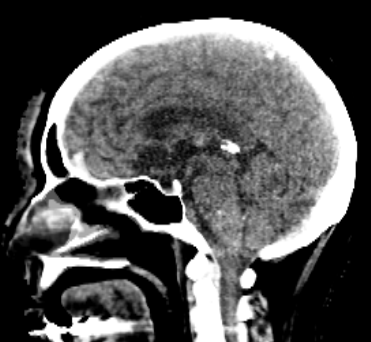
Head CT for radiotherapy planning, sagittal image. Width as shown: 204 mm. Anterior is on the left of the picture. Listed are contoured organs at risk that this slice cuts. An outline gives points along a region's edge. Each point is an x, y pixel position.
{"optic chiasm": "outline 165,170 172,170 173,172 169,174 164,178 160,178 158,176 158,174 159,174 161,172 164,172", "brainstem": "outline 198,156 233,156 241,165 238,175 233,166 228,164 243,227 241,250 238,252 225,250 217,240 214,230 200,219 197,212 192,196 192,180 200,174 208,174 192,160"}